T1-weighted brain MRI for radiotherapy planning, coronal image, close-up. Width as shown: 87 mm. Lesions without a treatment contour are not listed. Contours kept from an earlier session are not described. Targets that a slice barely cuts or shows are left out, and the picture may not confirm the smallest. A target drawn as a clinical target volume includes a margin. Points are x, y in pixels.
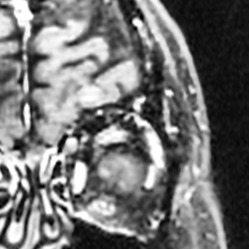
- A metastasis in the left frontal lobe, 8 x 6 mm: (91, 88).